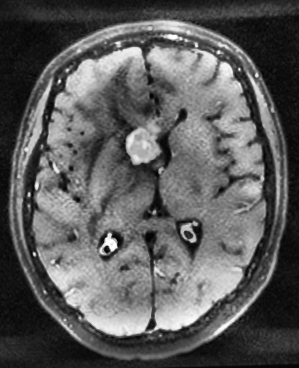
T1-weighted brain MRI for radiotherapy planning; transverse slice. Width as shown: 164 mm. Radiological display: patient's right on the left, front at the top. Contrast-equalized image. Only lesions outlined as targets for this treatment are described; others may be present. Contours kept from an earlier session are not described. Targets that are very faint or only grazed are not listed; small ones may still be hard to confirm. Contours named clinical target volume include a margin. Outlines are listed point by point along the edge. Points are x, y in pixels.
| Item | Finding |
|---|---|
| Target | metastasis in or next to the ventricles, 27 x 19 mm, outline (149, 120) (156, 120) (161, 129) (156, 135) (159, 152) (148, 162) (135, 164) (127, 151) (127, 138) (139, 127) (146, 128) |